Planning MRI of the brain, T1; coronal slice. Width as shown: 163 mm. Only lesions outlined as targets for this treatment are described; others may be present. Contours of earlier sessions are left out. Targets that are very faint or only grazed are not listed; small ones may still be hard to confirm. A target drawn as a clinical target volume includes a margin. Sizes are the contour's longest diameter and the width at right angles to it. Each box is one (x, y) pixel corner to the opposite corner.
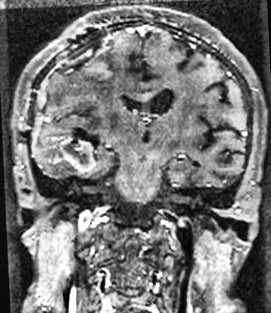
{"target 1": "resection cavity in the right temporal region, 56 x 34 mm, box (30, 103) to (102, 176)", "target 2": "surgical cavity in the right frontal region, 40 x 25 mm, box (57, 69) to (72, 71); box (58, 35) to (117, 78)", "brainstem": "box (110, 143) to (178, 205)"}